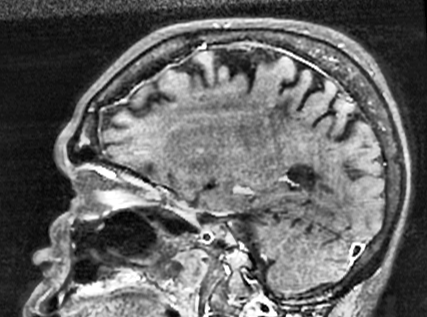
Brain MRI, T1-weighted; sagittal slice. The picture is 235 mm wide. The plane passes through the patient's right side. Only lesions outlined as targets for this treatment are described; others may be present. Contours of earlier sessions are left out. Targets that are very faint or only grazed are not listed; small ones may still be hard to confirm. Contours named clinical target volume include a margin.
{"target": "metastasis in the right thalamus, 4 mm"}